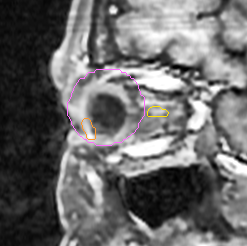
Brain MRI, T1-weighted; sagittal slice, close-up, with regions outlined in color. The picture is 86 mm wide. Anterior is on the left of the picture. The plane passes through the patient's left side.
{"orange": "the left lens", "yellow": "the left optic nerve", "magenta": "the left eye"}